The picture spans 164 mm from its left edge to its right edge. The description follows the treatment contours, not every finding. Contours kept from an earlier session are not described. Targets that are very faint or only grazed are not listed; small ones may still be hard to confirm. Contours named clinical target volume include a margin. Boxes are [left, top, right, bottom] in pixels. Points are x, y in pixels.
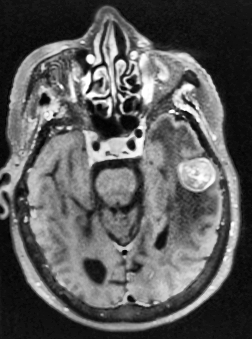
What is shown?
Transverse image. T1-weighted brain MRI for radiotherapy planning.
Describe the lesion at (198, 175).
There is a metastasis in the left temporal lobe, 27 x 23 mm.
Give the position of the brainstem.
box [94, 169, 139, 207]